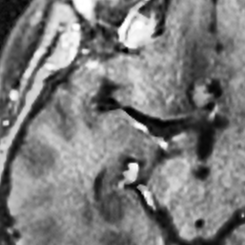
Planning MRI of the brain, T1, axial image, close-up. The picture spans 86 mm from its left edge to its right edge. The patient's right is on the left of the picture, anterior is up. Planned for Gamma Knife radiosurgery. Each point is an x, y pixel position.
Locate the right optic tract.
(170, 140)